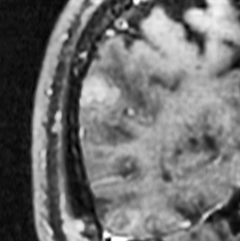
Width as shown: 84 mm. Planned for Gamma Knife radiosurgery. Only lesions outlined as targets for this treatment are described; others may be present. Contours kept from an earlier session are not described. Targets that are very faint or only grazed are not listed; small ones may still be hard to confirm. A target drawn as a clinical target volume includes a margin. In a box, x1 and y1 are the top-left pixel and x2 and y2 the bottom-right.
- Planning MRI of the brain, T1; coronal slice, close-up.
- A metastasis in the right parietal lobe measures 16 x 15 mm; position: box x1=79 y1=73 x2=123 y2=111.